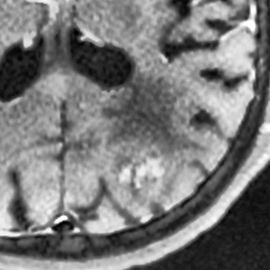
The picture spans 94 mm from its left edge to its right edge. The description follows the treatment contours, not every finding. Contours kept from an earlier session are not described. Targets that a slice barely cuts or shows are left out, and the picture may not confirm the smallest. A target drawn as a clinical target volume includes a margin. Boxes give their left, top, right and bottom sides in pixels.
Findings: Transverse image, close-up. Planning MRI of the brain, T1. A metastasis in the left precuneus measures 20 x 12 mm; position: box left=114, top=153, right=165, bottom=191.
Impression: Metastasis in the left precuneus.